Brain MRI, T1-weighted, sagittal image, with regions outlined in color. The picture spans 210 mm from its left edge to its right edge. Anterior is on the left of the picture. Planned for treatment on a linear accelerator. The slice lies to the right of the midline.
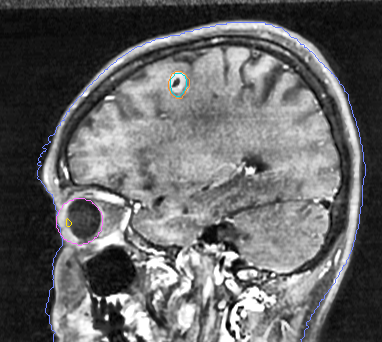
{"cyan": "the gross tumor volume (GTV) of a metastasis in the right frontal lobe", "orange": "the planning target volume (PTV)", "yellow": "the right lens", "blue": "the external contour of the head", "magenta": "the right eye"}